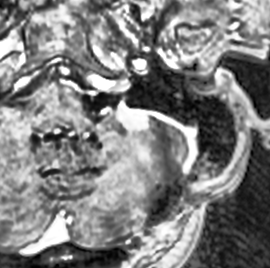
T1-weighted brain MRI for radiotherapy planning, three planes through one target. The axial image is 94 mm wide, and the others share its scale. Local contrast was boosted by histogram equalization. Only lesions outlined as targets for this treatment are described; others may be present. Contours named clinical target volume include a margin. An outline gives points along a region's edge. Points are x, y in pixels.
Axial: 12 mm across and 11 mm from front to back.
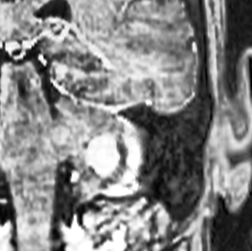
Coronal: 11 mm wide and 14 mm high, outline 98,136 111,136 119,154 118,167 108,177 101,177 87,164 89,143.
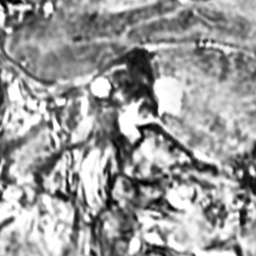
Sagittal: 10 mm from front to back and 14 mm high, outline 162,76 169,76 182,84 179,90 180,113 178,115 166,112 162,115 157,113 158,101 153,89 155,81.
- The metastasis in the left cerebellar hemisphere measures 12 mm from side to side, 12 mm from front to back and 15 mm in height, with a volume of 0.87 mL.
- It lies 3 mm from the brainstem.